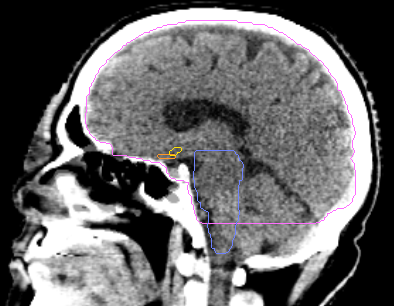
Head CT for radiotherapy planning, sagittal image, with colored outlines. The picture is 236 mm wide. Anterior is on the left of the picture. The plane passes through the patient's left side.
- Orange: the optic chiasm.
- Yellow: the left optic tract.
- Magenta: the brain.
- Blue: the brainstem.